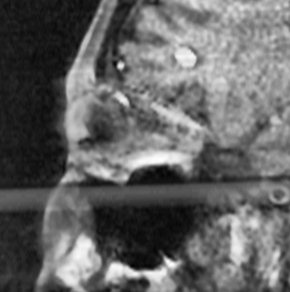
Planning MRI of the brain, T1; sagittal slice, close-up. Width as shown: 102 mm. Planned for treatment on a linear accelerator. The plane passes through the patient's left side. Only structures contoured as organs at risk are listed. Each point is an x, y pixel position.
{"left optic nerve": "(175, 133)", "left eye": "(102, 128)"}